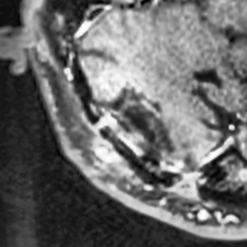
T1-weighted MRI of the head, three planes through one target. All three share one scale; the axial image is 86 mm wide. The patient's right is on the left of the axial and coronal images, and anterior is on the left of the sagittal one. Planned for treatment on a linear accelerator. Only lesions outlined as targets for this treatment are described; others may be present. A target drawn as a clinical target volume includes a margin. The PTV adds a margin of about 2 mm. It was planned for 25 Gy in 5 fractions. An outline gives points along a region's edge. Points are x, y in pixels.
Axial: 36 mm across and 33 mm from front to back.
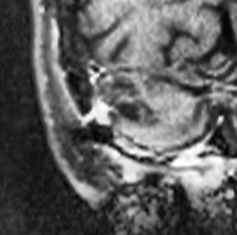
Coronal: 26 mm wide and 24 mm high, outline (106, 77) (131, 77) (146, 89) (154, 89) (157, 109) (167, 118) (167, 128) (140, 146) (116, 141) (104, 119) (95, 118) (92, 109) (94, 91).
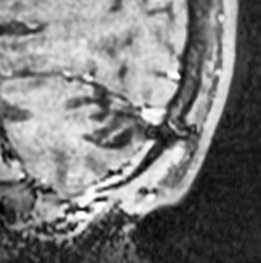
Sagittal: 29 mm from front to back and 24 mm high, outline (111, 106) (130, 106) (134, 112) (144, 112) (147, 117) (160, 117) (165, 124) (149, 149) (143, 168) (131, 169) (128, 175) (120, 175) (113, 169) (111, 158) (104, 158) (100, 152) (89, 152) (82, 144) (85, 129) (103, 117).
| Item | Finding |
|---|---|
| Target | surgical cavity in the right cerebellar hemisphere, 40 x 33 x 26 mm, 9.2 mL |